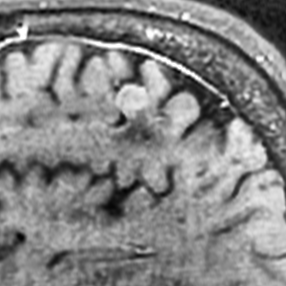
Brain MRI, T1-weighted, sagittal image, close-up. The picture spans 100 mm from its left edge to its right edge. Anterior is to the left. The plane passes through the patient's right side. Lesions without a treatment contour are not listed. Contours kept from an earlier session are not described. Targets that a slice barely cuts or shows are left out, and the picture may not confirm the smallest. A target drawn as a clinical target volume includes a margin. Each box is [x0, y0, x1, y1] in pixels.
Findings: A metastasis in the right precentral gyrus, 12 x 8 mm: box [119, 98, 153, 117]; box [121, 87, 148, 96].
Impression: Metastasis in the right precentral gyrus.